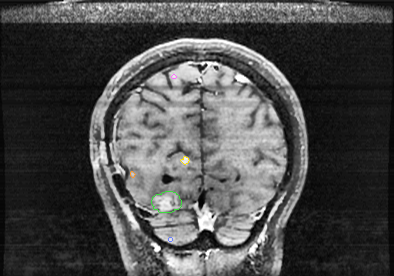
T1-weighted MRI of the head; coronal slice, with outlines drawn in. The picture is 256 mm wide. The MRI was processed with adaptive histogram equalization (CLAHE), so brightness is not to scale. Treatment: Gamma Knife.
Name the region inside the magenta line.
The gross tumor volume (GTV) of a metastasis in the right parietal lobe.
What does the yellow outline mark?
The gross tumor volume (GTV) of a metastasis in the right parieto-occipital region.
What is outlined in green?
The target contour of a resection cavity on the right.
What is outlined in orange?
The gross tumor volume (GTV) of a metastasis in the right temporo-occipital region.
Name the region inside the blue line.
The gross tumor volume (GTV) of a metastasis in the right cerebellar hemisphere.